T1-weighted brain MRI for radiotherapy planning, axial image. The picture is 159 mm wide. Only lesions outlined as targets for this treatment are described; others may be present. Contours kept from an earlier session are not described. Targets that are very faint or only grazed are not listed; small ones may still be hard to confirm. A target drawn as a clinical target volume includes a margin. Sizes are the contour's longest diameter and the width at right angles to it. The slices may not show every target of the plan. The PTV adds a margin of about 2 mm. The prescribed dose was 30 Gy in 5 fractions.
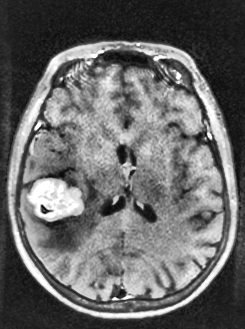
On the right, a metastasis of 38 x 29 mm.
The plan has a single target. The metastasis on the right measures 38 mm from side to side, 31 mm from front to back and 30 mm in height, with a volume of 13.9 mL.